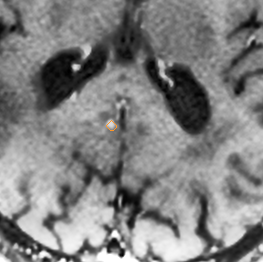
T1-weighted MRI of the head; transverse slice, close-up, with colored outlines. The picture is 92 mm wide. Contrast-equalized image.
{"orange": "the gross tumor volume (GTV) of a metastasis in the right occipital lobe"}